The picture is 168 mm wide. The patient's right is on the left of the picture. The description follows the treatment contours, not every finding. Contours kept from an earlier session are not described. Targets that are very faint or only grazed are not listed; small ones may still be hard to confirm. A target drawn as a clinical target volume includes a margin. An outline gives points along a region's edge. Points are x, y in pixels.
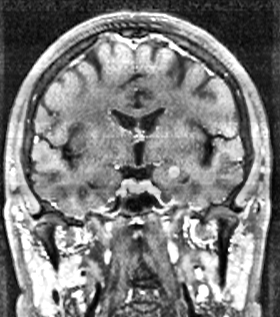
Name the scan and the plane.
Head MRI for radiotherapy planning, coronal image.
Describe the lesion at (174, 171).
In the left temporal lobe, a metastasis of 8 x 6 mm.